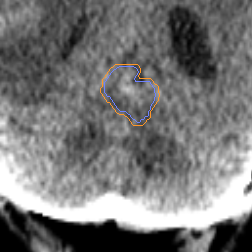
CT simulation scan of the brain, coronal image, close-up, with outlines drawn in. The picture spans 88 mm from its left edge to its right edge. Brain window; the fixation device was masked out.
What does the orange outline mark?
The combined planning target volume of several targets.
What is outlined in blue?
The gross tumor volume (GTV) of a metastasis in the cerebellar vermis.